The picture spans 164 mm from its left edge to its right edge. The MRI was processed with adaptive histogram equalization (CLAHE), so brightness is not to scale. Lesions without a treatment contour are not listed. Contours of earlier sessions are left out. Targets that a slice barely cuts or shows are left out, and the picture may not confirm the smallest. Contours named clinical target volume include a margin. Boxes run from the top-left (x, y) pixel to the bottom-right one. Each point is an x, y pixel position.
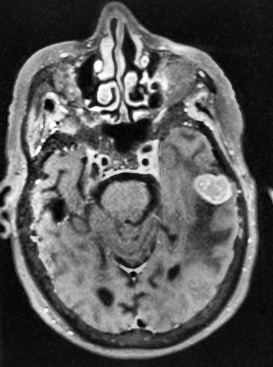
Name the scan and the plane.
Brain MRI, T1-weighted; axial slice.
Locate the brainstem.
box (100, 184) to (153, 222)
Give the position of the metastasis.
A metastasis in the left temporal lobe measures 24 x 18 mm; position: box (194, 175) to (234, 205).